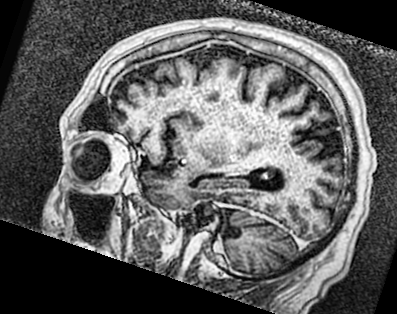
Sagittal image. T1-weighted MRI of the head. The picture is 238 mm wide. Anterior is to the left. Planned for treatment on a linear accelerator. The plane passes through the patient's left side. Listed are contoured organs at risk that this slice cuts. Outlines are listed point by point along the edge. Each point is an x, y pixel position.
Findings: Position of the left eye: outline 87,135 107,136 111,165 107,175 94,186 79,186 70,175 68,152. The left lens is at outline 79,145 86,145 87,149 82,157 82,161 74,162 74,156.